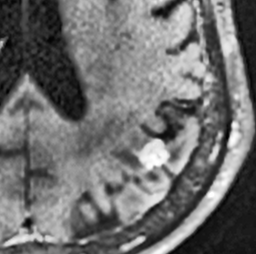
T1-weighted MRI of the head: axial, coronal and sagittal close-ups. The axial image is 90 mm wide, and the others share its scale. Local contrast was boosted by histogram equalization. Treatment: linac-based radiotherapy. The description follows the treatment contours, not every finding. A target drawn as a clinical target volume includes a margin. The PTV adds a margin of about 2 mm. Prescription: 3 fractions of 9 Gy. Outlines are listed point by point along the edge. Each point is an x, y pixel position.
Axial: 14 mm across and 12 mm from front to back, outline 151,140 160,142 160,145 169,154 167,161 155,171 146,174 133,173 128,166 130,154 141,150.
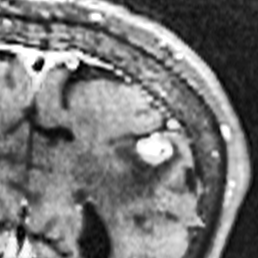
Coronal: 13 mm wide and 10 mm high, outline 148,140 163,140 170,150 171,157 161,169 137,168 133,157 135,147 144,146.
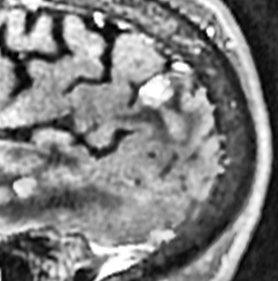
Sagittal: 11 mm from front to back and 10 mm high, outline 154,83 171,84 168,112 147,112 144,103 140,100 144,90 150,89.
The metastasis in the left parietal lobe measures 14 mm from side to side, 12 mm from front to back and 10 mm in height, with a volume of 0.73 mL.